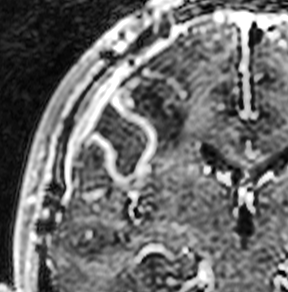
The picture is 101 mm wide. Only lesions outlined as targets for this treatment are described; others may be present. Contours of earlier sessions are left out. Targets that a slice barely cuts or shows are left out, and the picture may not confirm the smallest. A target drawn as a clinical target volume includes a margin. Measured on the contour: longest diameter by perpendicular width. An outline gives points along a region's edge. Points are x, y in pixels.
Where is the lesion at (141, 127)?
A tumor in the right frontoparietal region measures 53 x 36 mm.
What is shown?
T1-weighted brain MRI for radiotherapy planning; coronal slice, close-up.